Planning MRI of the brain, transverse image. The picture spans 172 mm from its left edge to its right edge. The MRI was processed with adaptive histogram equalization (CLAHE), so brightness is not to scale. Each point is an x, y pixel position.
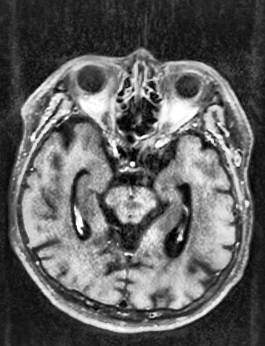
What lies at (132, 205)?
The brainstem.
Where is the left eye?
(190, 82)
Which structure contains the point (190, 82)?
The left eye.
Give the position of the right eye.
(93, 73)